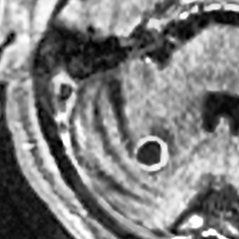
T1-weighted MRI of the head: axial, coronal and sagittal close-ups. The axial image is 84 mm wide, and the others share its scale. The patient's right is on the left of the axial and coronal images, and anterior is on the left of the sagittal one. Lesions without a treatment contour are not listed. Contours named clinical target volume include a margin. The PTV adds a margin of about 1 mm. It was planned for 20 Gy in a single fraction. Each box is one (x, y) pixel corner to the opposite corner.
Axial: 13 mm across and 13 mm from front to back, box (132, 134) to (168, 170).
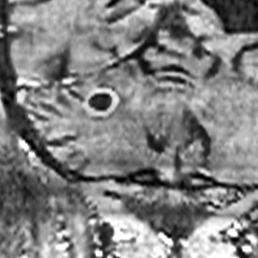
Coronal: 13 mm wide and 11 mm high, box (81, 85) to (119, 116).
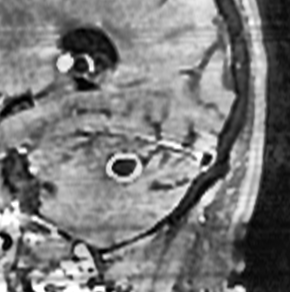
Sagittal: 12 mm from front to back and 12 mm high, box (105, 150) to (140, 185).
{"target": "metastasis in the right cerebellar hemisphere, 13 x 13 x 12 mm, 0.84 mL"}